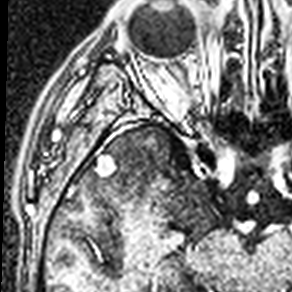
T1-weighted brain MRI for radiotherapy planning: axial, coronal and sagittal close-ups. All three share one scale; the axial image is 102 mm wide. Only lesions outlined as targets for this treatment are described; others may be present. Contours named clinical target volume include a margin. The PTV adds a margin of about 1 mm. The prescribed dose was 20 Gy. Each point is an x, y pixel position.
Axial: 9 mm across and 8 mm from front to back.
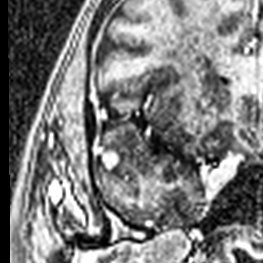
Coronal: 9 mm wide and 10 mm high, (114, 160).
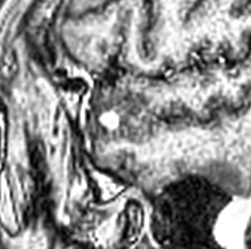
Sagittal: 8 mm from front to back and 10 mm high, (106, 123).
- The metastasis in the right temporal lobe measures 9 mm from side to side, 8 mm from front to back and 10 mm in height, with a volume of 0.31 mL.